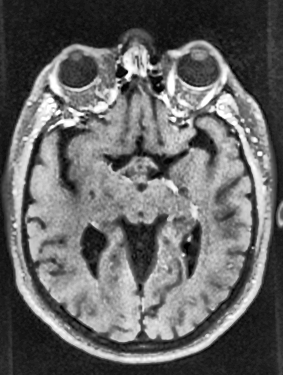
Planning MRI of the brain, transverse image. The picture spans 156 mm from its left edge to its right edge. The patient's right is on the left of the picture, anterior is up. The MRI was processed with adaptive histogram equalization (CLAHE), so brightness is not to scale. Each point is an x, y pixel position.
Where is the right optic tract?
(118, 171)
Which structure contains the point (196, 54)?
The left lens.
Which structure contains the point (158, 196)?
The brainstem.
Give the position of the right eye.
(78, 66)
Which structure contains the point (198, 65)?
The left eye.